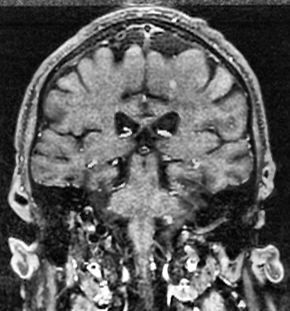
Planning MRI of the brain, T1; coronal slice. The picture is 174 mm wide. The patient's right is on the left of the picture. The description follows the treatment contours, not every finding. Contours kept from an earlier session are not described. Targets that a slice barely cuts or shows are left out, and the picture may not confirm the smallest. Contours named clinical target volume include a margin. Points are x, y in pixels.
Findings: There is a metastasis in the left frontal lobe, 4 mm, at (173, 83).
Impression: Metastasis in the left frontal lobe.